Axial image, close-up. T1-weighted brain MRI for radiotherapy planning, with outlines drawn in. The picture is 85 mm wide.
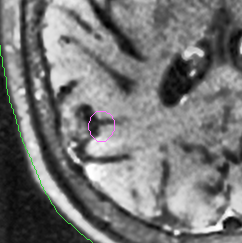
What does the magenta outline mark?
The prescription isodose surface of an earlier Gamma Knife session (18 Gy, 50% line).
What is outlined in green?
The external contour of the head.